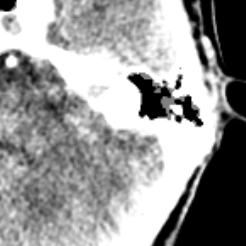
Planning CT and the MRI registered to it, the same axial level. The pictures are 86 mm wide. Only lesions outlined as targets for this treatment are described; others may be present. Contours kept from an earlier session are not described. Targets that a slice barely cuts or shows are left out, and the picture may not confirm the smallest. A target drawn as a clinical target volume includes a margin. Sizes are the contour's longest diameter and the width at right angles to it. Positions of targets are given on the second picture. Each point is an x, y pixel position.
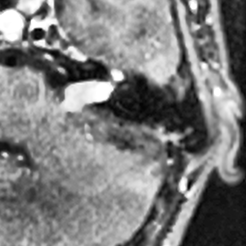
Findings: A tumor in the region of the left internal auditory canal and cerebellopontine angle measures 19 x 10 mm; position: (77, 94).